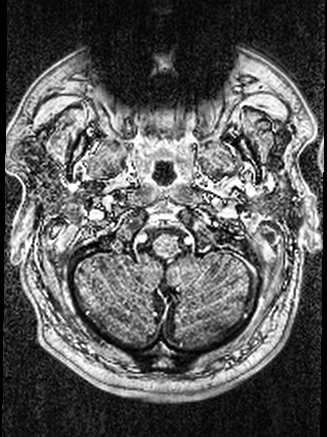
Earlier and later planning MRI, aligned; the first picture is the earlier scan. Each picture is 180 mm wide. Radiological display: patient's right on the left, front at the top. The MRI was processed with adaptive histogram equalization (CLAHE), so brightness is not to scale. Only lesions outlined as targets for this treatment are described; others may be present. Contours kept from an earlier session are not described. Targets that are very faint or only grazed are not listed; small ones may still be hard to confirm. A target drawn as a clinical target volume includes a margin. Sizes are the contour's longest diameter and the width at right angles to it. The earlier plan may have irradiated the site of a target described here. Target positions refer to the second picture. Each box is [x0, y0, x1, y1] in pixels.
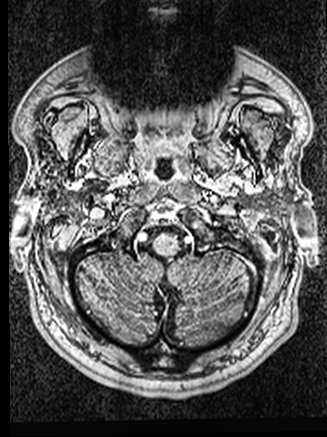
Findings: Target on the later scan only: a metastasis in the left cerebellar hemisphere, 8 x 4 mm, position box [229, 313, 236, 326].